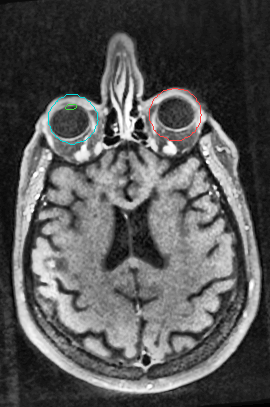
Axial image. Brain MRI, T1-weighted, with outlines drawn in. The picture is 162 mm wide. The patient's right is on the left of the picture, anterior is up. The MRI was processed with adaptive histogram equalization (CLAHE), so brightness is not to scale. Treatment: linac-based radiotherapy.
- Green: the right lens.
- Red: the left eye.
- Cyan: the right eye.